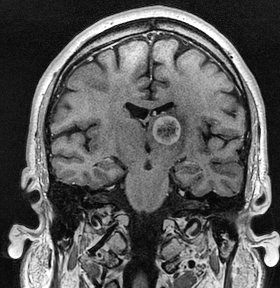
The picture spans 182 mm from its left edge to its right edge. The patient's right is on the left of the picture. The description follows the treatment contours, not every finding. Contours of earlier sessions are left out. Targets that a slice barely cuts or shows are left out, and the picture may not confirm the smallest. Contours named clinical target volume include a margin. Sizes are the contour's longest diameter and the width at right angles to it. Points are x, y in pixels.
Findings: Coronal image. Planning MRI of the brain. There is a metastasis in the left thalamus, 20 mm, at (167, 129).
Impression: Metastasis in the left thalamus.